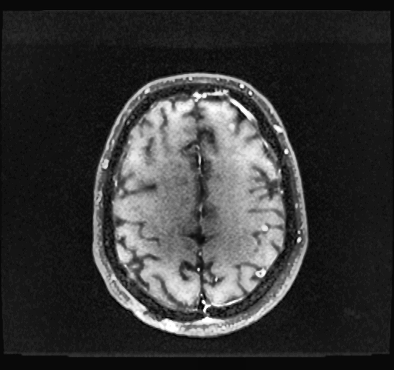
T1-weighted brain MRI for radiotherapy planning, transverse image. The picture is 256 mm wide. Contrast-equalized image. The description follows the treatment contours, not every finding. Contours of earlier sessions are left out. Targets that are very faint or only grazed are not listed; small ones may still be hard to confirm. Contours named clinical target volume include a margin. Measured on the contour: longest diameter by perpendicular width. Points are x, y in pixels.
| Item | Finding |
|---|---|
| Target 1 | metastasis in the left frontal lobe, 4 mm, (231, 126) |
| Target 2 | metastasis in the left frontoparietal region, 4 mm, (264, 228) |